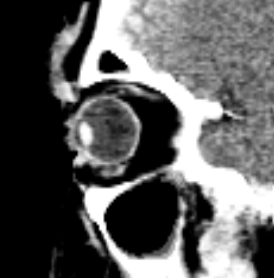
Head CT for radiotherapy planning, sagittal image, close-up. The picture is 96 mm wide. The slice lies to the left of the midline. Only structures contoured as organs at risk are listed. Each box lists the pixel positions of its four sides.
Findings: Position of the left lens: box left=80, top=122, right=94, bottom=145. Left eye: box left=73, top=96, right=140, bottom=168.